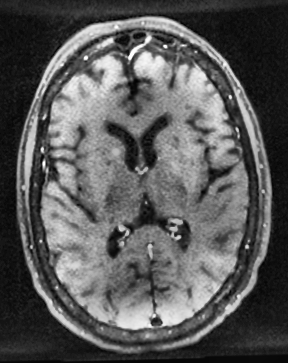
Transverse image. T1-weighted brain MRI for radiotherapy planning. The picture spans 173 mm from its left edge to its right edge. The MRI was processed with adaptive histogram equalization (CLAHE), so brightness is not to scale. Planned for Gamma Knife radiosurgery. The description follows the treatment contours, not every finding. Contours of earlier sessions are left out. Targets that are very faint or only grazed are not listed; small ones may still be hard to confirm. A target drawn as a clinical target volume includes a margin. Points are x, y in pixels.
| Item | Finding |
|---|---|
| Target | metastasis in the right deep gray matter region, 4 mm, (115, 152) |